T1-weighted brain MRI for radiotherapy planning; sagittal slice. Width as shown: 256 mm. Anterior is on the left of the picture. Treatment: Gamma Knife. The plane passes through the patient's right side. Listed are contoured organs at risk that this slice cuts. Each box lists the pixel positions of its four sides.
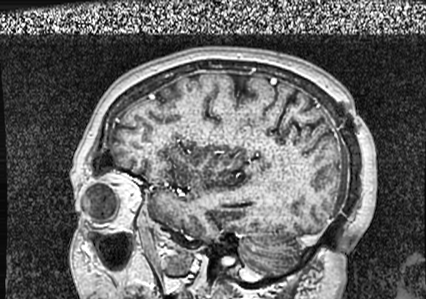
The right lens is at box left=83, top=195, right=88, bottom=206.